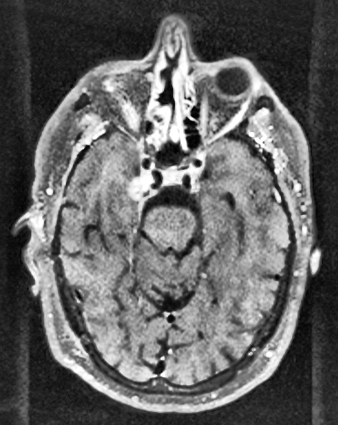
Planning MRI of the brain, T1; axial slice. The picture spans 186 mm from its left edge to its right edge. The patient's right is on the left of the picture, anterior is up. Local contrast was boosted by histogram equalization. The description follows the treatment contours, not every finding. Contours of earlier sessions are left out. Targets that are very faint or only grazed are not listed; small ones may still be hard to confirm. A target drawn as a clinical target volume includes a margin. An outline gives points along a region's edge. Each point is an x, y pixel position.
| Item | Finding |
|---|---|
| Target | tumor at the right skull base, 23 x 15 mm, outline 151,162 154,162 152,172 152,186 155,188 156,193 148,200 135,200 128,192 129,184 140,175 142,169 148,169 |